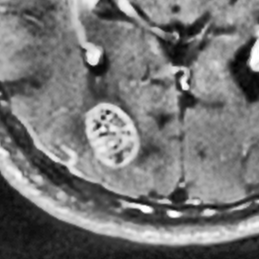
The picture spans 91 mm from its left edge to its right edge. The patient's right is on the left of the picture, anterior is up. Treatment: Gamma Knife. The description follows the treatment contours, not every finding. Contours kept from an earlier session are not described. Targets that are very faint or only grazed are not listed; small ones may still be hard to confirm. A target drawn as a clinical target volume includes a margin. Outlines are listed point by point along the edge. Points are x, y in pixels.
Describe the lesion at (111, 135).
There is a metastasis in the right parieto-occipital region, 24 x 18 mm.
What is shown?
T1-weighted brain MRI for radiotherapy planning, axial image, close-up.